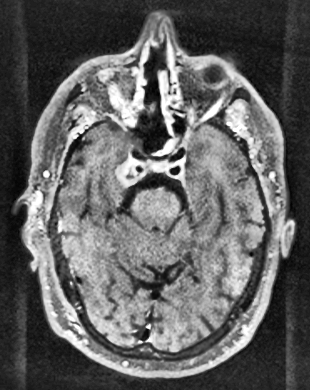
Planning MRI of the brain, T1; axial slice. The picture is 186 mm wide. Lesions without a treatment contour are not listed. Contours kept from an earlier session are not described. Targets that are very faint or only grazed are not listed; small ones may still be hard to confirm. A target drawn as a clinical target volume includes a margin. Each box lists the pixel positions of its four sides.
At the right skull base, a tumor of 18 x 16 mm. Position of the left eye: box left=196, top=56, right=230, bottom=91. Brainstem: box left=130, top=188, right=181, bottom=231.